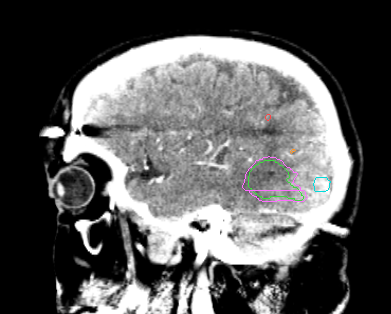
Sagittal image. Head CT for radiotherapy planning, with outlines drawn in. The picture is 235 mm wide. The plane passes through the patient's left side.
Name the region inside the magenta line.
The planning target volume (PTV) from an earlier plan.
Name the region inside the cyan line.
The gross tumor volume (GTV) of a metastasis in the left occipital lobe.
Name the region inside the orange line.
The gross tumor volume (GTV) of a metastasis in the left parieto-occipital region.
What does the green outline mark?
The clinical target volume (CTV) from an earlier plan.
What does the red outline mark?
The gross tumor volume (GTV) of a metastasis in the left parietal lobe.